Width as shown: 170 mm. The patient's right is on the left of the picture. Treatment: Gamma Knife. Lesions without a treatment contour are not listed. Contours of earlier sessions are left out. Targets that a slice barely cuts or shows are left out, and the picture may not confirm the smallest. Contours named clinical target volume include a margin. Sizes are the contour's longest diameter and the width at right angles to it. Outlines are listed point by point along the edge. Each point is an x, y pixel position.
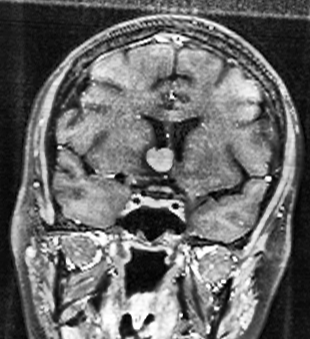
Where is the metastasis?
A metastasis in the corpus callosum, 17 x 15 mm: outline (164, 146) (174, 151) (176, 162) (167, 172) (156, 172) (148, 160) (148, 150).
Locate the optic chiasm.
outline (148, 182) (154, 182) (156, 184) (170, 185) (177, 190) (176, 192) (169, 191) (168, 189) (159, 188) (155, 185) (153, 187) (147, 187) (144, 184) (146, 184)
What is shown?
Brain MRI, T1-weighted; coronal slice.